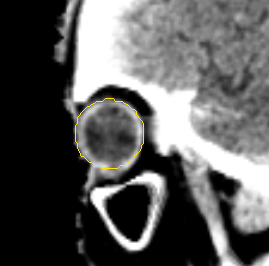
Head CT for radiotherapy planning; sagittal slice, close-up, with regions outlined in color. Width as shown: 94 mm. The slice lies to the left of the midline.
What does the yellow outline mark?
The left eye.